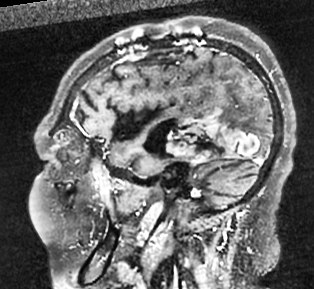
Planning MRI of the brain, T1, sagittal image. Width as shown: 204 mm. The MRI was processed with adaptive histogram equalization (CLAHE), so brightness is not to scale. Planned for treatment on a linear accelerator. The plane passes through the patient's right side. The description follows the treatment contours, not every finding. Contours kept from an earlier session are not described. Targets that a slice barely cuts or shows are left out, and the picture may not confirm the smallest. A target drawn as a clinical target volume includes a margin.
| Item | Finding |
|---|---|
| Target 1 | surgical cavity in the right frontal region, 53 x 13 mm |
| Target 2 | surgical cavity in the right temporal region, 75 x 35 mm |